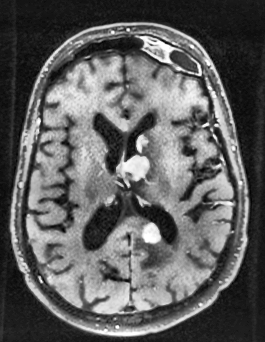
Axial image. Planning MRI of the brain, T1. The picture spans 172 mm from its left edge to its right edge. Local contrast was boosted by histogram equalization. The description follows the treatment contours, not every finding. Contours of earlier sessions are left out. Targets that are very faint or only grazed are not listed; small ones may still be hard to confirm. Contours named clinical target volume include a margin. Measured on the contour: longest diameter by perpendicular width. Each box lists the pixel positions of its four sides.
A tumor in or next to the ventricles, 22 x 18 mm: box left=122, top=154, right=148, bottom=186. There is a tumor in or next to the ventricles, 10 x 6 mm, at box left=137, top=136, right=147, bottom=150. There is a tumor in or next to the ventricles, 13 x 12 mm, at box left=143, top=224, right=160, bottom=243.